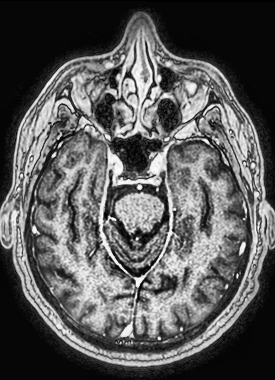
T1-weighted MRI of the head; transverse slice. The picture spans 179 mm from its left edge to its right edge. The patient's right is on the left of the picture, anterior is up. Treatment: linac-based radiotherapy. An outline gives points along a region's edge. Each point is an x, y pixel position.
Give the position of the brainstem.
outline 129,192 150,192 161,201 163,212 154,222 152,232 144,233 139,228 127,232 116,212 116,203